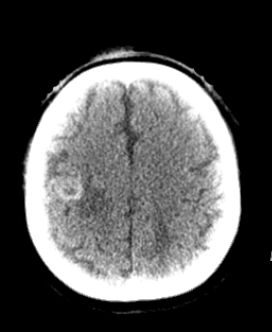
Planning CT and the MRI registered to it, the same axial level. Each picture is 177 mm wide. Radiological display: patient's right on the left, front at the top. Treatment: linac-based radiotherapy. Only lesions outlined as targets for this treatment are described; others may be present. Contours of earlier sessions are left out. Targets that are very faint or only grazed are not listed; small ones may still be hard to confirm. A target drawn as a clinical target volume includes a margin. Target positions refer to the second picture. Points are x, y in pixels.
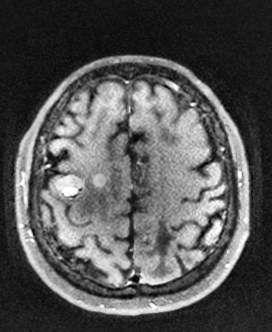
Findings: A metastasis in the right frontal lobe measures 20 x 14 mm; position: (69, 186). A metastasis in the right frontal lobe measures 9 mm; position: (100, 181).